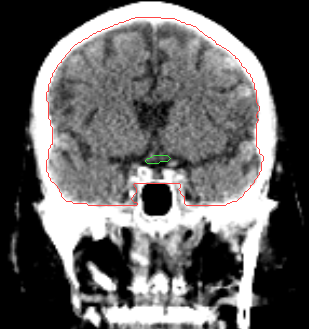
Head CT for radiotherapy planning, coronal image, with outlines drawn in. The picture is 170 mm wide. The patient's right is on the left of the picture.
{"green": "the optic chiasm", "red": "the brain"}